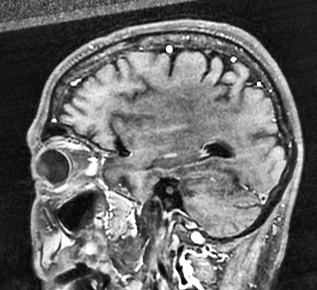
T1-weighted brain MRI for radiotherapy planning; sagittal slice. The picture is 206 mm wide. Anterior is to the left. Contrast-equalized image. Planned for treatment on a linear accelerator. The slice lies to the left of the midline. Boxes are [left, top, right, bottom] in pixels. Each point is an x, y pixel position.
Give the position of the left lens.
box [40, 164, 47, 175]
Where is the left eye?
box [34, 147, 73, 187]
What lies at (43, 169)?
The left lens.